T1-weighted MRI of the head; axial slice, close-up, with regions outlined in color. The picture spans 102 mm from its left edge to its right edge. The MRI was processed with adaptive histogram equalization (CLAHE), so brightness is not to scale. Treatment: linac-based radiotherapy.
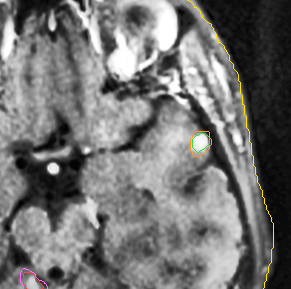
- Green: the gross tumor volume (GTV) of a metastasis in the left temporal lobe.
- Orange: the planning target volume (PTV).
- Red: the gross tumor volume (GTV) of a metastasis in the right cerebellar hemisphere.
- Magenta: the planning target volume (PTV).
- Yellow: the external contour of the head.